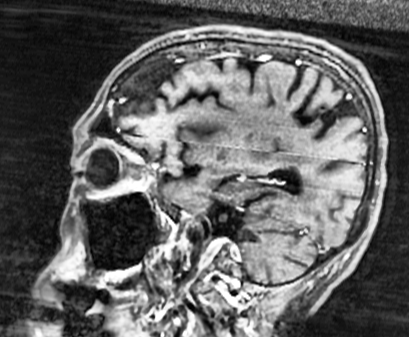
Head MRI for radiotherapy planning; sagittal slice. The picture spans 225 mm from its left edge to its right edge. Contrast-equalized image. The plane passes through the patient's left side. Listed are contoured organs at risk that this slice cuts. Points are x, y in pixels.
- The left eye is at (97, 165).
- Position of the left optic nerve: (139, 175).